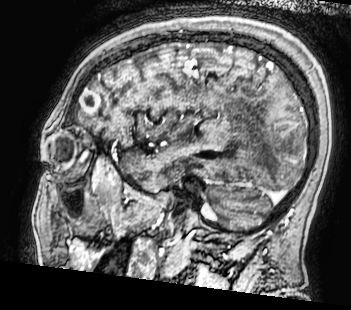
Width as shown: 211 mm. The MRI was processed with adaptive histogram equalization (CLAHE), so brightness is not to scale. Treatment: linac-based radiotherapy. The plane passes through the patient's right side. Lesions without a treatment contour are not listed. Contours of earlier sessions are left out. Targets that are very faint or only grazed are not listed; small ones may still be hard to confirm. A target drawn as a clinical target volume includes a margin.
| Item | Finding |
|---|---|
| Study | Sagittal image. Brain MRI, T1-weighted |
| Target 1 | metastasis in the right frontal lobe, 15 x 13 mm |
| Target 2 | metastasis in the right frontal lobe, 12 x 10 mm |